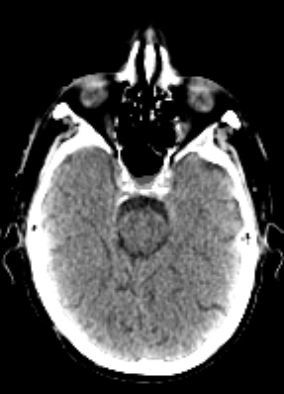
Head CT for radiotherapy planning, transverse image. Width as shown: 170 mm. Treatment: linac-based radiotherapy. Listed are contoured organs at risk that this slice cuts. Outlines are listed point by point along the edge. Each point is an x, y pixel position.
- The left eye is at outline (199, 86) (213, 93) (213, 104) (207, 110) (195, 110) (187, 101) (188, 94).
- Position of the brainstem: outline (129, 211) (159, 211) (166, 216) (166, 236) (151, 253) (142, 249) (133, 251) (120, 236) (118, 222).